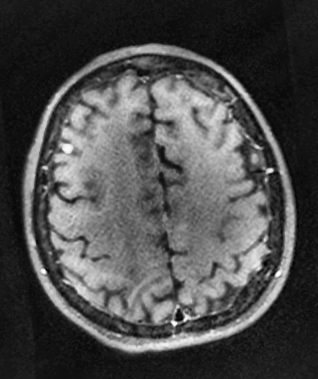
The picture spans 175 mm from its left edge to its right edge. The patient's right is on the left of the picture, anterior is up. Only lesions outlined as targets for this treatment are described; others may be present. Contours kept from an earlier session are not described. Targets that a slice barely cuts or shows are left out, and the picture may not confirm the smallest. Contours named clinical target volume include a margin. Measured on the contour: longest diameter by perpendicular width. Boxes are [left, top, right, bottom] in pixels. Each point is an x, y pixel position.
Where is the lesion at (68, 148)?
A metastasis of 7 x 6 mm lies in the right frontal lobe.
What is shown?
Brain MRI, T1-weighted; transverse slice.